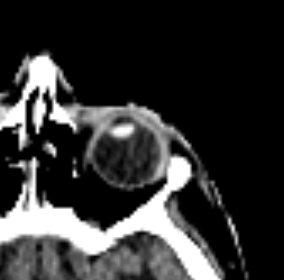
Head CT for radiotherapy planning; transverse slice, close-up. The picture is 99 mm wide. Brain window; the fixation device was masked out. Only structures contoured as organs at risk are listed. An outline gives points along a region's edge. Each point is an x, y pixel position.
Findings: Left eye: outline 115,112 142,112 168,137 168,167 143,192 114,192 89,167 92,131. Position of the left lens: outline 115,120 129,120 137,128 137,133 124,141 114,140 107,133 107,127.